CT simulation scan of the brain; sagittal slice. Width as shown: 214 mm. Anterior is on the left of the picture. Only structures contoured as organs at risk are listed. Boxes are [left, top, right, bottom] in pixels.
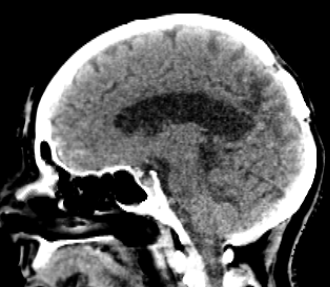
Position of the brainstem: box [163, 147, 212, 234].